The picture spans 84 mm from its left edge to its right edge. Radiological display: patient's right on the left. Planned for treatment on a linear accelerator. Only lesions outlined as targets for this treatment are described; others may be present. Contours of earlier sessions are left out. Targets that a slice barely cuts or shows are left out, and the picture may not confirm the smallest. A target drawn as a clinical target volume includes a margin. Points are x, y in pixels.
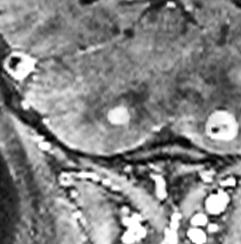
- Brain MRI, T1-weighted; coronal slice, close-up.
- A metastasis in the right cerebellar hemisphere measures 8 mm; position: (121, 114).
- There is a metastasis in the left cerebellar hemisphere, 12 mm, at (224, 124).